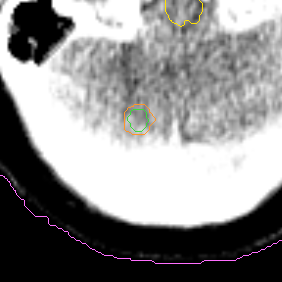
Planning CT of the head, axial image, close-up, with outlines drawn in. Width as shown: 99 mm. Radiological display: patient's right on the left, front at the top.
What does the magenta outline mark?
The external contour of the head.
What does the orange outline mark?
The planning target volume (PTV).
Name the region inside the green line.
The gross tumor volume (GTV) of a metastasis in the right cerebellar hemisphere.
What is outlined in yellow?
The brainstem.